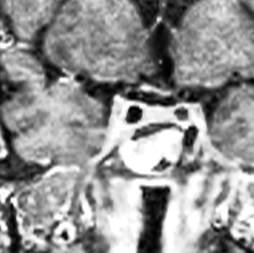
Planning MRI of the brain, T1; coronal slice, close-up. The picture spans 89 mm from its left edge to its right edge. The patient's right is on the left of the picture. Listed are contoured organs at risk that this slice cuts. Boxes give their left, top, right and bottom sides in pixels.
- The optic chiasm is at box left=139, top=83, right=174, bottom=96.
- Position of the left optic nerve: box left=162, top=91, right=173, bottom=96.